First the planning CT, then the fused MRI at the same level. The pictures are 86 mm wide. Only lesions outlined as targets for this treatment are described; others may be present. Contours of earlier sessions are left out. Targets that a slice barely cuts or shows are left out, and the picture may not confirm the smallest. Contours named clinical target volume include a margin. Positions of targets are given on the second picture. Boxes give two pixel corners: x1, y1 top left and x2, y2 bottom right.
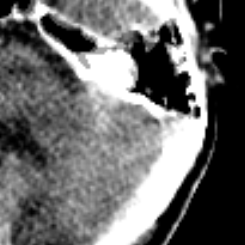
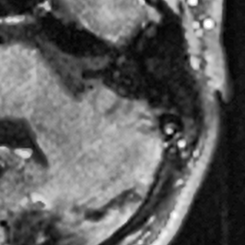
- A metastasis in the left cerebellar hemisphere measures 5 mm; position: box x1=107 y1=124 x2=119 y2=136.